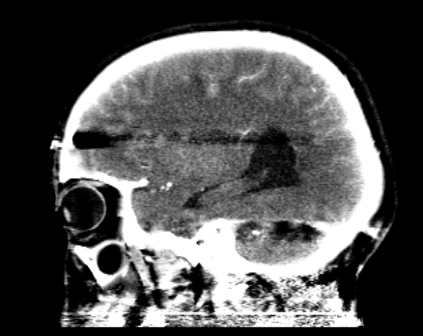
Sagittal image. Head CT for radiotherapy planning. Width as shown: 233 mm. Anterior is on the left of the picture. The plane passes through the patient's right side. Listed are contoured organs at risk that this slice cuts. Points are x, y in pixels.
Findings: The right lens is at (69, 215). Right cochlea: (211, 235).